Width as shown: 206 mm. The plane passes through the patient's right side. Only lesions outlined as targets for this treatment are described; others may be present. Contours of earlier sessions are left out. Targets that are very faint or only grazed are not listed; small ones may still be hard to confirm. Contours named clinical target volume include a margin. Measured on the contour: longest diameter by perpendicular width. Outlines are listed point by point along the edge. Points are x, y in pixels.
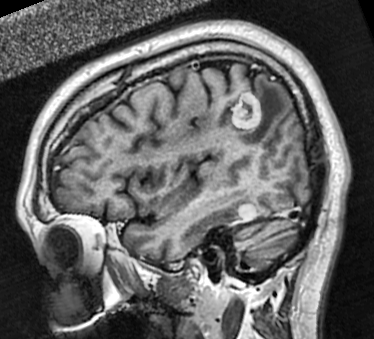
Findings: Planning MRI of the brain, sagittal image. There is a metastasis in the right posterior parietal lobe, 21 x 17 mm, at outline 244,94 253,95 260,103 260,123 257,128 251,131 236,128 232,123 232,109 240,102. A metastasis in the right deep temporal lobe measures 12 x 10 mm; position: outline 247,204 256,209 256,218 243,224 243,220 239,216 239,209.
Impression: 2 targets described on this slice.